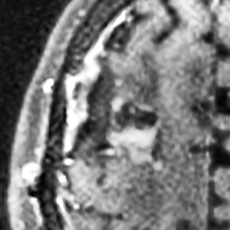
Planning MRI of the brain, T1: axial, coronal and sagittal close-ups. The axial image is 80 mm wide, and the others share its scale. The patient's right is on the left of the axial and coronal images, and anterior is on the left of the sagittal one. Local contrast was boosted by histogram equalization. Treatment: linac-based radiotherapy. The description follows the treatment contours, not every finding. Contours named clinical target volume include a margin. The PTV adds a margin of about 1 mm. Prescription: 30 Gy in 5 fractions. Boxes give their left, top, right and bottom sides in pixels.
Axial: 33 mm across and 41 mm from front to back, box left=68, top=44, right=164, bottom=162.
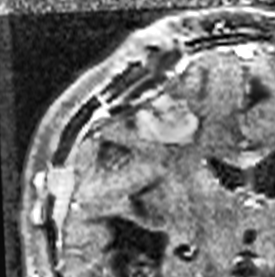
Coronal: 40 mm wide and 31 mm high, box left=90, top=56, right=205, bottom=145.
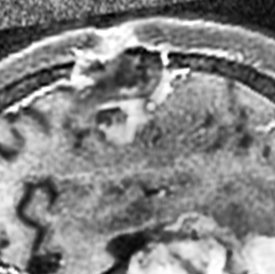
Sagittal: 46 mm from front to back and 29 mm high, box left=51, top=62, right=183, bottom=145.
- The surgical cavity in the right frontal region measures 40 mm from side to side, 56 mm from front to back and 31 mm in height, with a volume of 14.5 mL.